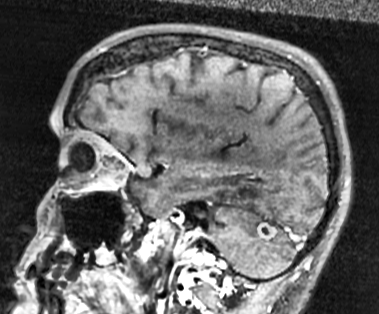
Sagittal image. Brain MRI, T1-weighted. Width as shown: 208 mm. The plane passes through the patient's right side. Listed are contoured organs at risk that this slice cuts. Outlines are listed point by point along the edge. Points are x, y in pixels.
Findings: Right optic nerve: outline 104,159 110,159 117,165 116,172 102,165.